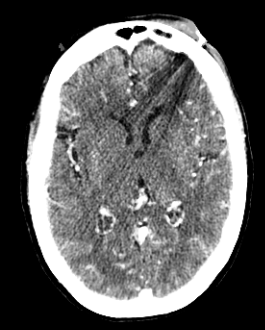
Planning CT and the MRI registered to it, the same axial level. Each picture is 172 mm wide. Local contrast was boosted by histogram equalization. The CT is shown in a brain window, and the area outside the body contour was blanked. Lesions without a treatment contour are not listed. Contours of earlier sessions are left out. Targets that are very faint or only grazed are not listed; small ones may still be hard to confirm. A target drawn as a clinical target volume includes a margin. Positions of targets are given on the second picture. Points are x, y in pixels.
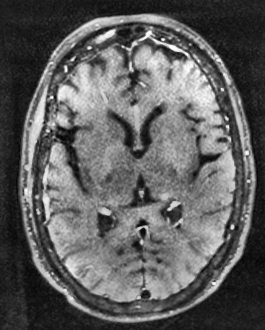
A metastasis in the left thalamus measures 4 mm; position: (164, 196).